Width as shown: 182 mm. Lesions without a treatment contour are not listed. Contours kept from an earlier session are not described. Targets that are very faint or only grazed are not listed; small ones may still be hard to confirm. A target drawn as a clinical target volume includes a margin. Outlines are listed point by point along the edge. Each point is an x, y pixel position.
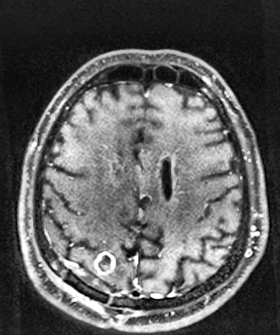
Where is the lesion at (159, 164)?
In or next to the ventricles, a metastasis of 5 mm.
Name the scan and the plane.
T1-weighted MRI of the head; axial slice.